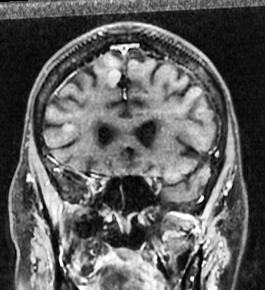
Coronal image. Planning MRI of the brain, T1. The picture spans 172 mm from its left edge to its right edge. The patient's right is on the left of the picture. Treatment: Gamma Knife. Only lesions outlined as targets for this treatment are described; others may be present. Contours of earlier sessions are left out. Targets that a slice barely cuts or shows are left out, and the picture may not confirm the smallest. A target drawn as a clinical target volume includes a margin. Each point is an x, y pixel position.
Findings: A metastasis in the right frontal lobe, 8 x 6 mm: (67, 126). A metastasis in the right frontal lobe, 12 x 9 mm: (115, 74).
Impression: 2 targets described on this slice.